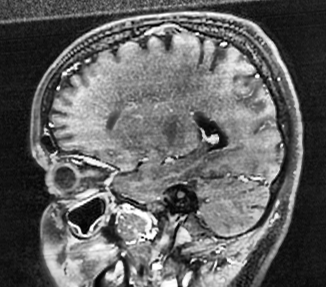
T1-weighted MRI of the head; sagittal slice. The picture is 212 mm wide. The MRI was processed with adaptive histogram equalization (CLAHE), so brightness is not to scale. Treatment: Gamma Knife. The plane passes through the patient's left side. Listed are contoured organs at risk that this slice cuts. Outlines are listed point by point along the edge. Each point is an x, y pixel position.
- The left optic nerve is at outline 90,172 95,172 95,176 89,179 87,177.